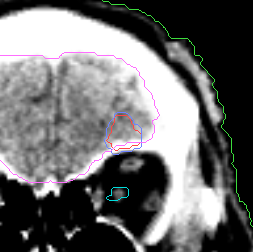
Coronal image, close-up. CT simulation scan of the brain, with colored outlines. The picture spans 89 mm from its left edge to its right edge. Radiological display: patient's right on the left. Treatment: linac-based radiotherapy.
- Red: the gross tumor volume (GTV) of a metastasis in the left frontal lobe.
- Blue: the planning target volume (PTV).
- Magenta: the brain.
- Green: the external contour of the head.
- Cyan: the left optic nerve.